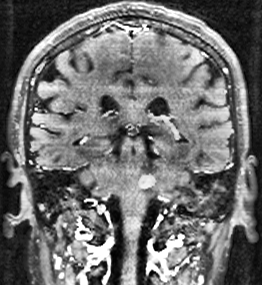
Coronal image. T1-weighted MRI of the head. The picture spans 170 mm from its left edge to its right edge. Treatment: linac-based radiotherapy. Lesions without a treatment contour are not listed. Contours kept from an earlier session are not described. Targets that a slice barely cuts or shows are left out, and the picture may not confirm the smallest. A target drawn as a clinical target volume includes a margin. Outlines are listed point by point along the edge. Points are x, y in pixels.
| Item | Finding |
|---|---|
| Target | metastasis in the left posterior fossa, 12 x 11 mm |
| Brainstem | outline (125, 141) (132, 144) (141, 143) (146, 147) (148, 164) (145, 166) (153, 169) (150, 172) (152, 174) (145, 175) (141, 179) (140, 186) (148, 191) (153, 186) (158, 186) (157, 191) (151, 193) (153, 200) (143, 223) (126, 223) (123, 220) (121, 207) (113, 189) (116, 181) (114, 170) (121, 166), except outline (132, 153) (137, 154) (138, 167) (131, 167) (133, 164) (130, 160) |